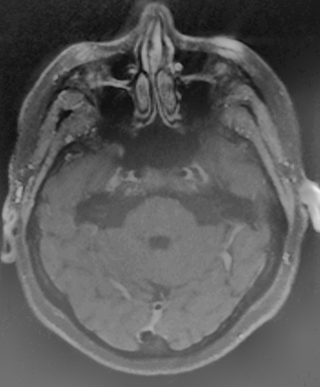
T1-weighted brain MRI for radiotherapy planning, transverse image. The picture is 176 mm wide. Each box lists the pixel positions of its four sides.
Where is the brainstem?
box left=125, top=197, right=194, bottom=237